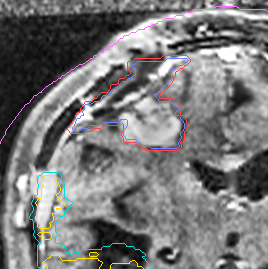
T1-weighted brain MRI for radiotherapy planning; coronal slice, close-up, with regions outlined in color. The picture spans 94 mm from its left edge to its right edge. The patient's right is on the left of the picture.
{"blue": "the target contour of a resection cavity in the right frontal region", "yellow": "the target contour of a resection cavity in the right temporal region", "red": "the planning target volume (PTV)", "cyan": "the planning target volume (PTV)", "magenta": "the external contour of the head"}